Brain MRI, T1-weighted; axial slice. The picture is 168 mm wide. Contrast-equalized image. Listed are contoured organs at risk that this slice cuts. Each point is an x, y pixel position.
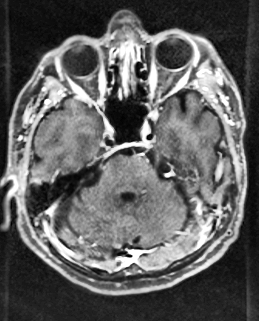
Findings: Position of the left eye: (173, 51). Right lens: (80, 49). Position of the left lens: (170, 41). Brainstem: (135, 174). Right eye: (80, 58).